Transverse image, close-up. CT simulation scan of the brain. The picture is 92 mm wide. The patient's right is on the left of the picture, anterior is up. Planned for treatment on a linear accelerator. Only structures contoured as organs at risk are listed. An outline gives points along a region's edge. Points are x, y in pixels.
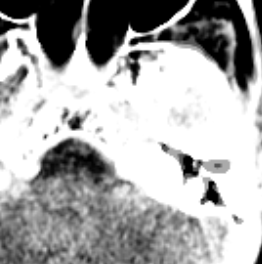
- Position of the left cochlea: outline (158, 158) (171, 158) (175, 162) (175, 175) (159, 168).